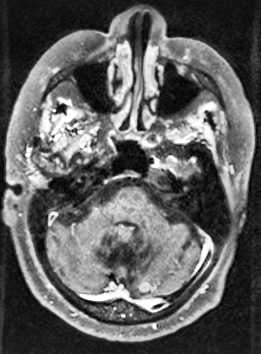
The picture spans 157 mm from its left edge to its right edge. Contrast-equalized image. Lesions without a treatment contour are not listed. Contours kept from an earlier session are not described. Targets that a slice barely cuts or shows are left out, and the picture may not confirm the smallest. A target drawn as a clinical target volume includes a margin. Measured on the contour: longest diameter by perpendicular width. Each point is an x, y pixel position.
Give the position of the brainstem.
(129, 207)
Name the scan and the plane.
Planning MRI of the brain, T1, axial image.
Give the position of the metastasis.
There is a metastasis along the left side of the tentorium, 8 mm, at (144, 288).